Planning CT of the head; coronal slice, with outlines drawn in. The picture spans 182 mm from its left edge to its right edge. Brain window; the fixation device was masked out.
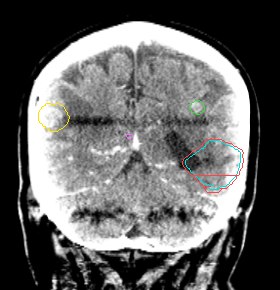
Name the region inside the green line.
The gross tumor volume (GTV) of a metastasis in the left parietal lobe.
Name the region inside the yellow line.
The gross tumor volume (GTV) of a metastasis in the right parietal lobe.
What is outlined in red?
The planning target volume (PTV) from an earlier plan.
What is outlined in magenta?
The gross tumor volume (GTV) of a metastasis in the right occipital lobe.
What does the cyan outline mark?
The clinical target volume (CTV) from an earlier plan.